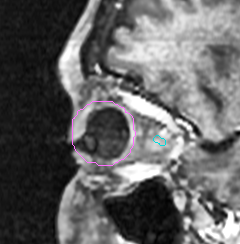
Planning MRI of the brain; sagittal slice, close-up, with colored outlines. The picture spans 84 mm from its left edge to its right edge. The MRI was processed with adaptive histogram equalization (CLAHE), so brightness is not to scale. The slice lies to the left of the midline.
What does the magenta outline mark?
The left eye.
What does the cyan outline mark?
The left optic nerve.